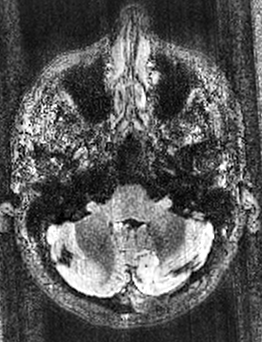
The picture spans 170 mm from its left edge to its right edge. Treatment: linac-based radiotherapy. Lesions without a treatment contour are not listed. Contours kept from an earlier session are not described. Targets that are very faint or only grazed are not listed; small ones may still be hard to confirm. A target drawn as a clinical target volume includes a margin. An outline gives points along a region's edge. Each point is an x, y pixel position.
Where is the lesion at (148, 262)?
A resection cavity of 29 x 18 mm lies in the left posterior fossa.
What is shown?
Axial image. Head MRI for radiotherapy planning.
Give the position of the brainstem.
outline 122,187 145,189 154,213 149,225 131,218 114,224 109,221 109,211 114,206 113,194